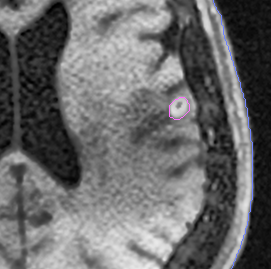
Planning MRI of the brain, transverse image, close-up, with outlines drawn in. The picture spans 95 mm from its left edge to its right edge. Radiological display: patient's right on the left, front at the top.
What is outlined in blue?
The external contour of the head.
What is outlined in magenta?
The gross tumor volume (GTV) of a metastasis in the left frontoparietal region.